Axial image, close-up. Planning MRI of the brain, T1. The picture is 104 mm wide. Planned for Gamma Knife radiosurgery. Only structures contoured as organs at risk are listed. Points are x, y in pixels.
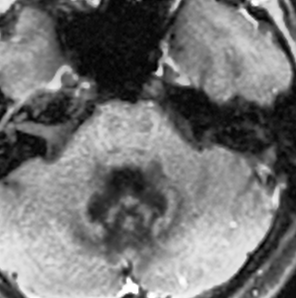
Findings: The brainstem is at (133, 135).